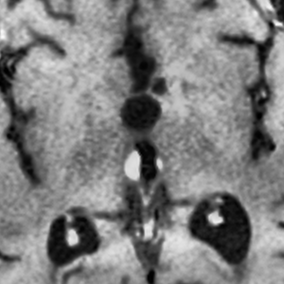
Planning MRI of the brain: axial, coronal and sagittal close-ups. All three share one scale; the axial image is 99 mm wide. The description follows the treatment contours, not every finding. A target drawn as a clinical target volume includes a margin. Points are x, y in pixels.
Axial: 2 mm across and 5 mm from front to back, (160, 164).
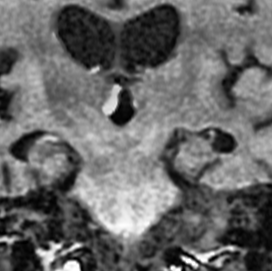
Coronal: 3 mm wide and 3 mm high, (134, 102).
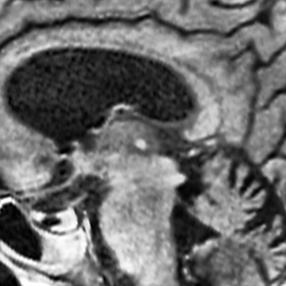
Sagittal: 6 mm from front to back and 3 mm high, (136, 142).
Target: a tumor on the left, 3 x 6 x 3 mm (transverse, anteroposterior, craniocaudal), 0.02 mL.